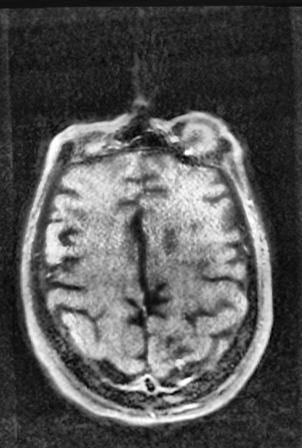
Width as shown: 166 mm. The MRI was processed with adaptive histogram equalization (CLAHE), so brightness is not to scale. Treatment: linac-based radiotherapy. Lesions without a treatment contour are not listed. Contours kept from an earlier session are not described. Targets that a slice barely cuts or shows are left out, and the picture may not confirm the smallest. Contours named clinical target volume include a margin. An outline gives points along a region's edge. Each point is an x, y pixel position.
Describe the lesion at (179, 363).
A metastasis of 7 x 6 mm lies in the left frontal lobe.
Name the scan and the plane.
Head MRI for radiotherapy planning; transverse slice.